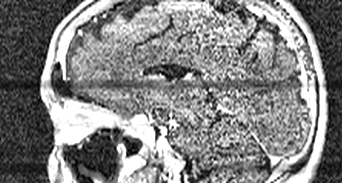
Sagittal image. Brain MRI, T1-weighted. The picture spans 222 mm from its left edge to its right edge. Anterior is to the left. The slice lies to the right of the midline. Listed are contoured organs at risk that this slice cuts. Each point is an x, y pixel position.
{"right optic tract": "(166, 108)", "brainstem": "(193, 133)", "right optic nerve": "(135, 114)"}